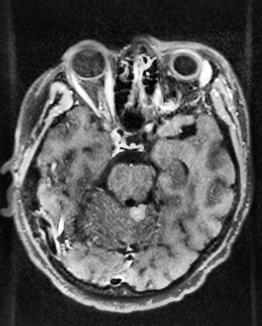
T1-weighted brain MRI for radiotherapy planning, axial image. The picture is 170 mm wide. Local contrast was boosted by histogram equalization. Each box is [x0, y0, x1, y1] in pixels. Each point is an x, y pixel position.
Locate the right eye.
box [68, 40, 110, 82]
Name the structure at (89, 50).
The right lens.
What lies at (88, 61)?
The right eye.
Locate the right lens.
box [83, 47, 95, 55]